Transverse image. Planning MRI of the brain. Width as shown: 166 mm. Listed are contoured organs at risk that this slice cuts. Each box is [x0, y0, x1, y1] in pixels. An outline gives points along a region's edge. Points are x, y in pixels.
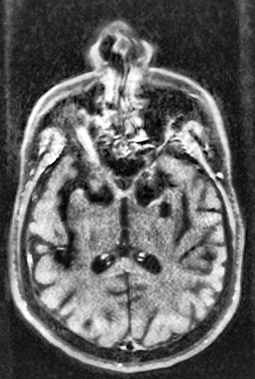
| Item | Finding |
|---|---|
| Right optic nerve | outline 93,156 97,157 97,159 101,162 101,164 110,176 113,178 113,180 116,182 117,189 113,189 108,184 104,177 96,168 96,166 92,161 |
| Optic chiasm | box [114, 182, 137, 202] |
| Right optic tract | box [104, 201, 118, 211] |
| Left optic tract | box [132, 201, 147, 211] |